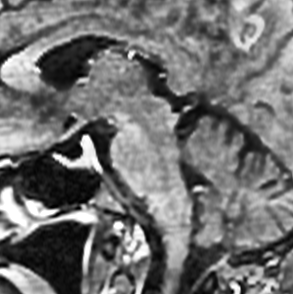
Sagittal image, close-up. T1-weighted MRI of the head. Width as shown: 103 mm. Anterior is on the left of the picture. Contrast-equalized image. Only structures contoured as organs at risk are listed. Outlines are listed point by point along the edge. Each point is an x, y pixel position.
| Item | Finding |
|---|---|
| Optic chiasm | outline (76, 122) (82, 123) (82, 129) (78, 130) (65, 142) (57, 142) (58, 136) (72, 127) |
| Brainstem | outline (107, 96) (155, 96) (181, 119) (179, 156) (193, 202) (186, 253) (166, 250) (152, 212) (115, 170) (109, 156) (115, 133) (103, 115) |